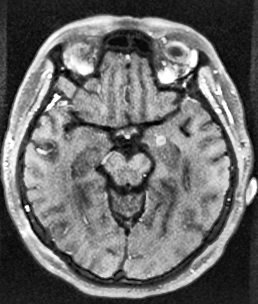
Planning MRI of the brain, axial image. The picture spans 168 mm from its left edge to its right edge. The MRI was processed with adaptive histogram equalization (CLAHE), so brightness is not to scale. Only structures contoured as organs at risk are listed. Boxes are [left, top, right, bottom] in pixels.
- The left optic tract is at box [129, 127, 138, 134].
- Left eye: box [165, 43, 187, 66].
- The brainstem is at box [103, 150, 150, 188].